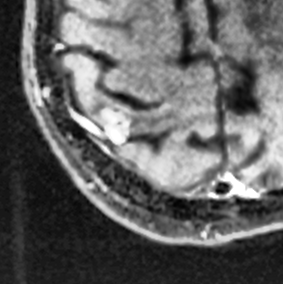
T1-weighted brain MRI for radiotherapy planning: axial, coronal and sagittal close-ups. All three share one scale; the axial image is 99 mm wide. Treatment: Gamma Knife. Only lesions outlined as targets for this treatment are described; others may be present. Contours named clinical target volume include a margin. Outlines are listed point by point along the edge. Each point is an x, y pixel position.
Axial: 9 mm across and 12 mm from front to back, outline 104,110 119,110 130,118 128,137 123,144 114,144 107,137.
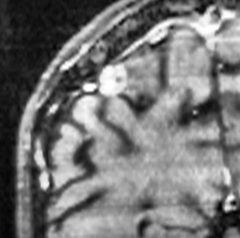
Coronal: 10 mm wide and 10 mm high, outline 109,64 123,64 127,72 125,86 117,95 99,90 98,74.
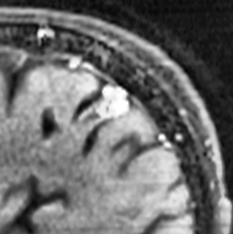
Sagittal: 12 mm from front to back and 11 mm high, outline 104,85 117,85 126,89 128,98 126,113 123,115 96,113 95,109 106,99 101,90.
- Target: a metastasis in the right postcentral gyrus, 12 x 13 x 11 mm (transverse, anteroposterior, craniocaudal), 0.65 mL.